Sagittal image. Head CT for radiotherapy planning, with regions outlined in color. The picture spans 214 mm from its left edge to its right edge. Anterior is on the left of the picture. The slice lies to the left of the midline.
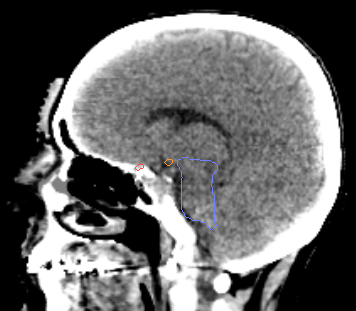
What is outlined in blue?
The brainstem.
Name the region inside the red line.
The left optic nerve.
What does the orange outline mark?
The left optic tract.